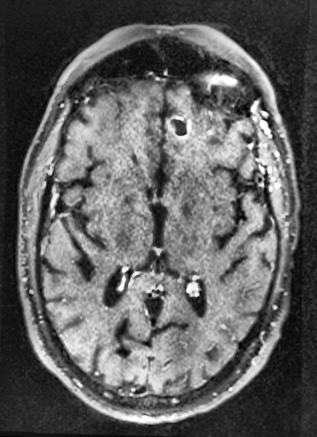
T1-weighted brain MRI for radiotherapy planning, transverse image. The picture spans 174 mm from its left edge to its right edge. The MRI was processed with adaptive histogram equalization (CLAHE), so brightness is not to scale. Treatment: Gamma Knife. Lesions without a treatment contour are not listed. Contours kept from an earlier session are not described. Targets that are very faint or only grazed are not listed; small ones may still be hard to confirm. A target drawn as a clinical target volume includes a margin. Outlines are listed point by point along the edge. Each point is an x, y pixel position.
{"target 1": "metastasis in the left frontal lobe, 14 x 11 mm, outline (176, 117) (184, 118) (189, 124) (189, 136) (185, 140) (177, 139) (168, 130) (169, 122)", "target 2": "metastasis in the left frontal lobe, 4 mm, outline (210, 130) (214, 130) (215, 136) (213, 137) (208, 136) (208, 132)"}